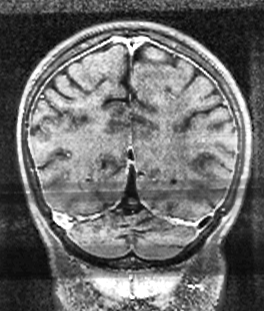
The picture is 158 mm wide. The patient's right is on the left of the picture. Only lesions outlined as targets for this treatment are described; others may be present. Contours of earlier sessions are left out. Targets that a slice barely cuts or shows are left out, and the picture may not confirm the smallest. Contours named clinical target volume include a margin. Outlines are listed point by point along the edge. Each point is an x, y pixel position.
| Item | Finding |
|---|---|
| Study | Coronal image. T1-weighted brain MRI for radiotherapy planning |
| Target | metastasis in the right cerebellar hemisphere, 5 mm, outline (101, 230) (106, 230) (106, 234) (100, 235) (99, 234) |